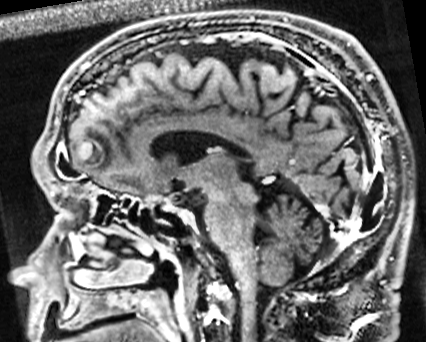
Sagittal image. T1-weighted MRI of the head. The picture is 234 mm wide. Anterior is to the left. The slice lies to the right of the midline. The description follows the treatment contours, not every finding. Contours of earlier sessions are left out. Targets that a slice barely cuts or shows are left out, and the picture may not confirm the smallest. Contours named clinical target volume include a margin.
- In the right frontal lobe, a metastasis of 11 x 9 mm.
- A metastasis in the right occipital lobe measures 3 mm.